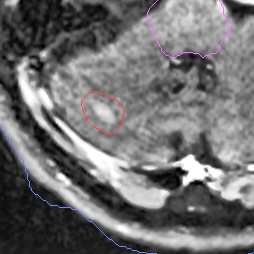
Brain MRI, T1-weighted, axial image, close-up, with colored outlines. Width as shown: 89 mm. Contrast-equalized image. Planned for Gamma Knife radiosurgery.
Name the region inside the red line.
The prescription isodose surface of an earlier Gamma Knife session (17 Gy, 57% line).
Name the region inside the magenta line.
The brainstem.
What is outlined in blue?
The external contour of the head.